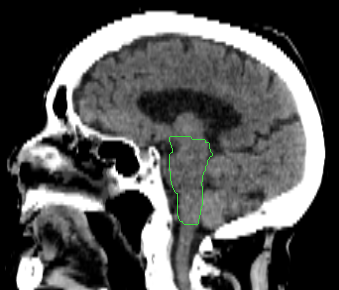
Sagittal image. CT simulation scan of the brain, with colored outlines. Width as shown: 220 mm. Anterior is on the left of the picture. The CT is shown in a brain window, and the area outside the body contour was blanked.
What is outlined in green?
The brainstem.